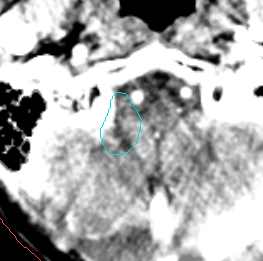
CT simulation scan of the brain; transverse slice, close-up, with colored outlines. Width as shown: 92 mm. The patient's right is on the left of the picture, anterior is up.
- Cyan: the target contour of a surgical cavity in the right posterior fossa.
- Red: the external contour of the head.